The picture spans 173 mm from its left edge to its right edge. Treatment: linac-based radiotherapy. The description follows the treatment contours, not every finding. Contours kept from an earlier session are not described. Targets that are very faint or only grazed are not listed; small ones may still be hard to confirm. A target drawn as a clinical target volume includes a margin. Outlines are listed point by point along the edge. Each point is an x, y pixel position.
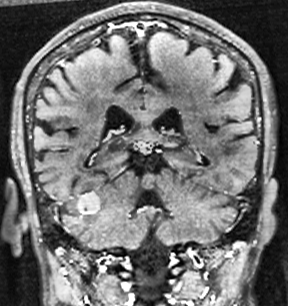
- Planning MRI of the brain, T1; coronal slice.
- A metastasis in the right cerebellar hemisphere measures 16 x 14 mm; position: outline 86,191 94,191 100,203 94,213 82,215 77,211 76,202 77,197.